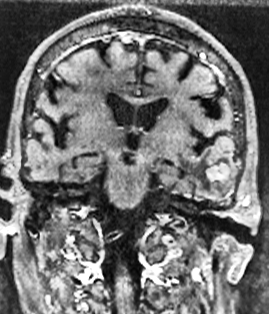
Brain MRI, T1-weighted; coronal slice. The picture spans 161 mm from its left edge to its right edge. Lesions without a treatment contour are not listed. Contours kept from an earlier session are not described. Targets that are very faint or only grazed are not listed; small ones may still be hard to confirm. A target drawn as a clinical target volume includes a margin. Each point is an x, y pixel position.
There is a metastasis in the left temporal lobe, 16 x 12 mm, at (216, 173).